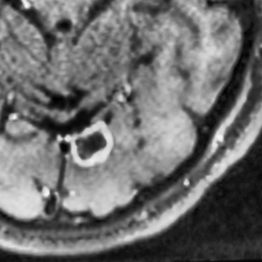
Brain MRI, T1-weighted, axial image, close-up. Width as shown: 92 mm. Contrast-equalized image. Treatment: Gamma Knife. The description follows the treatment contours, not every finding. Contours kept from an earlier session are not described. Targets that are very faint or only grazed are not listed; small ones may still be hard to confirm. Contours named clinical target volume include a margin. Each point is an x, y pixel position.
{"target": "metastasis on the left, 18 x 15 mm, (94, 145)"}